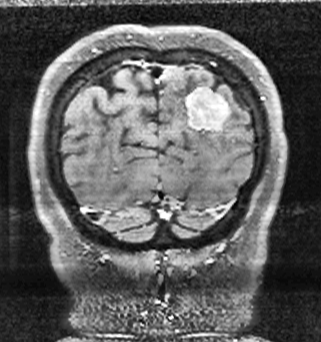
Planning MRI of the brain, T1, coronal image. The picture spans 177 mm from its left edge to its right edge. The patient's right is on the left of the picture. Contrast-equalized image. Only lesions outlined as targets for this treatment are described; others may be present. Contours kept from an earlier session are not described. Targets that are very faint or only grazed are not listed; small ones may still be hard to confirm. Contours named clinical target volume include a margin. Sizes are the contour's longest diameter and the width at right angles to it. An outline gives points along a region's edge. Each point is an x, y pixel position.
A metastasis in the left precuneus, 27 x 25 mm: outline 206,87 231,109 231,119 219,134 199,134 188,127 187,99.